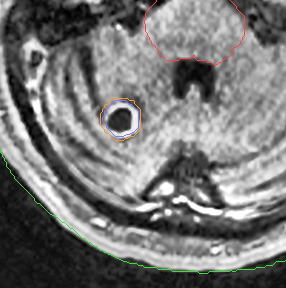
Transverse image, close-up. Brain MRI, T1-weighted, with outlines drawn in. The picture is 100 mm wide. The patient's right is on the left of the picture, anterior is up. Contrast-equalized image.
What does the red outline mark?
The brainstem.
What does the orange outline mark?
The planning target volume (PTV).
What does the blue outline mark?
The gross tumor volume (GTV) of a metastasis in the right cerebellar hemisphere.
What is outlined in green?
The external contour of the head.